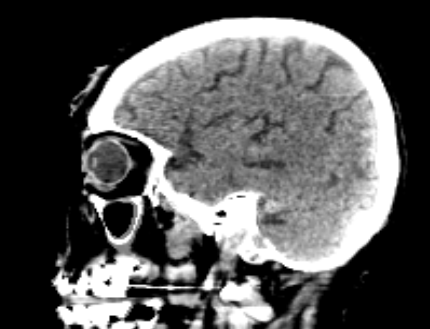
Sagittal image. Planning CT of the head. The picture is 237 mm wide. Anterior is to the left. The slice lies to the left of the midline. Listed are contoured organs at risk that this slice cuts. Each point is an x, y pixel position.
Left lens: (95, 161). Position of the left cochlea: (232, 209). Left eye: (108, 162).